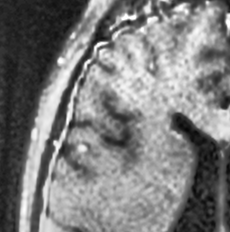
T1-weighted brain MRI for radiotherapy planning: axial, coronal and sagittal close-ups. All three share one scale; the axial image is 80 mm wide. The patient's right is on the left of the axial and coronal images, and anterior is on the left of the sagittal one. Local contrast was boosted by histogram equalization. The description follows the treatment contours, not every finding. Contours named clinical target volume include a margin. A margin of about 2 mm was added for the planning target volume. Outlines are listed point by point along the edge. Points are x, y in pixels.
Axial: 3 mm across and 3 mm from front to back, outline 80,143 88,146 86,154 77,151.
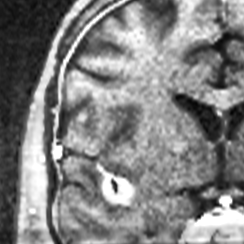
Coronal: 3 mm wide and 4 mm high, outline 81,112 88,115 86,126 77,122.
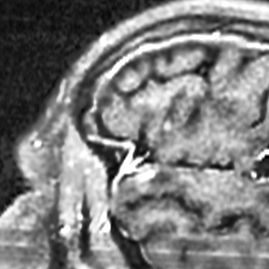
Sagittal: 3 mm from front to back and 4 mm high.
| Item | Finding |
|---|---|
| Target | metastasis in the right frontotemporal region, 3 x 4 x 4 mm, 0.03 mL |